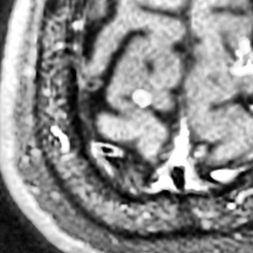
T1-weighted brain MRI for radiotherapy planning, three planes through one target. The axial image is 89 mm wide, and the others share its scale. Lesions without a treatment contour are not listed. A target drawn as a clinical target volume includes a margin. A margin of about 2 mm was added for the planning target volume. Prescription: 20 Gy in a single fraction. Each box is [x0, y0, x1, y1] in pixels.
Axial: 6 mm across and 7 mm from front to back, box [132, 90, 150, 109].
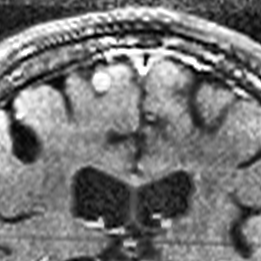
Coronal: 6 mm wide and 7 mm high, box [92, 73, 109, 94].
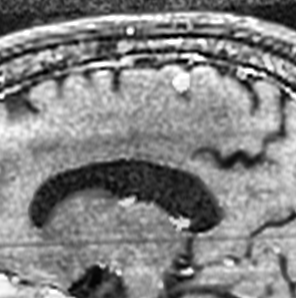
Sagittal: 7 mm from front to back and 7 mm high.
Target: a metastasis in the right superior frontal lobe, 6 x 7 x 7 mm (transverse, anteroposterior, craniocaudal), 0.13 mL.